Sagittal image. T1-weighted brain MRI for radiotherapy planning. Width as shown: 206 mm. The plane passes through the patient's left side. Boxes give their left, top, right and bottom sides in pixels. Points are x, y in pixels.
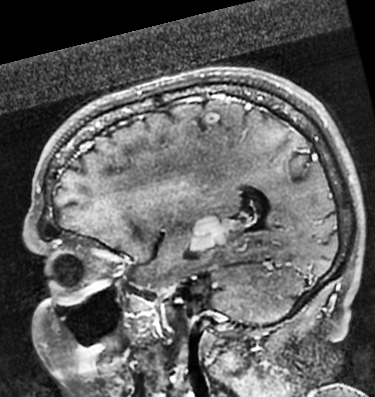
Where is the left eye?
box left=47, top=252, right=88, bottom=296
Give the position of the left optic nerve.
box left=96, top=265, right=106, bottom=271
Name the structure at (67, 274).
The left eye.